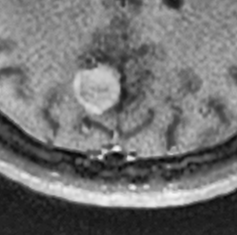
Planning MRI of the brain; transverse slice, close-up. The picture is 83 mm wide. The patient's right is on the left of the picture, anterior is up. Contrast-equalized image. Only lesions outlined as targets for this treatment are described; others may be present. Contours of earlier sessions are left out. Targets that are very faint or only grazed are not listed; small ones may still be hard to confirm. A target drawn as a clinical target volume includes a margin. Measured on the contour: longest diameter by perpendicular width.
A metastasis of 20 x 18 mm lies on the right.